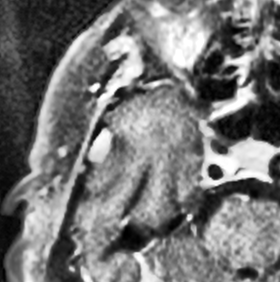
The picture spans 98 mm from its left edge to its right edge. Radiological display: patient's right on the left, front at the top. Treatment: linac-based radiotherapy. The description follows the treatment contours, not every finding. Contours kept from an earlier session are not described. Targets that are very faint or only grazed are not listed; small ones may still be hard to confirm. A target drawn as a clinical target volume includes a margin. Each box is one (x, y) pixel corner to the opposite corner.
Transverse image, close-up. Brain MRI, T1-weighted. A metastasis in the right temporal lobe, 12 x 7 mm: box (90, 128) to (111, 162).